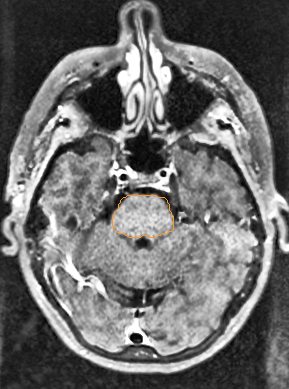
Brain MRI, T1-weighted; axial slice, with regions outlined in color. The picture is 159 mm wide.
- Orange: the brainstem.